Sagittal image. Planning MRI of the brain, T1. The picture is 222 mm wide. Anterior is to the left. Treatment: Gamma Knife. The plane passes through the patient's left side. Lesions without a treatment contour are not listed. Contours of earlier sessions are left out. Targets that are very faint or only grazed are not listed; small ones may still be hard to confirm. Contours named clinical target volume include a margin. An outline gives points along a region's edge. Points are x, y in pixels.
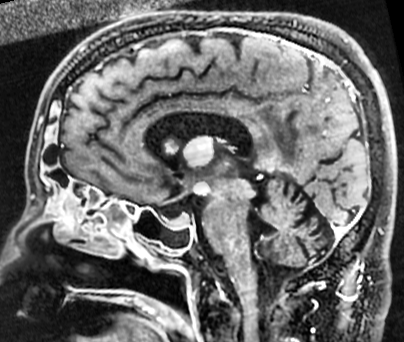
Findings: A tumor in or next to the ventricles, 20 x 16 mm: outline 198,134 206,134 213,138 213,156 206,165 196,165 193,167 190,163 187,163 182,150 188,147 187,143; outline 214,138 216,139 218,138 224,140 223,143 218,143. There is a tumor on the left, 9 mm, at outline 199,181 208,182 210,187 208,194 199,196 194,191 194,184.
Impression: 2 targets described on this slice.